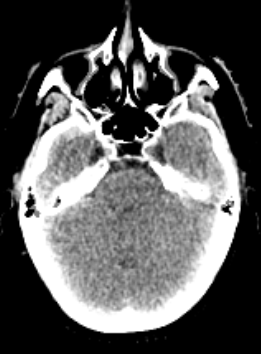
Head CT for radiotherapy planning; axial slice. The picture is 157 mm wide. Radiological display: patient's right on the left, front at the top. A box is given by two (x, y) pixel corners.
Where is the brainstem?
box (99, 168)-(158, 208)